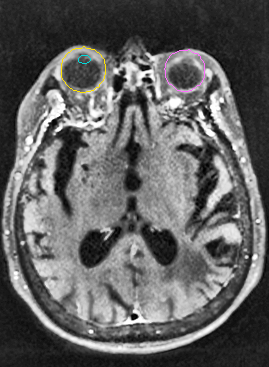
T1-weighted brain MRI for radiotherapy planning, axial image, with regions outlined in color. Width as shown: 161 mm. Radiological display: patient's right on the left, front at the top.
- Yellow: the right eye.
- Cyan: the right lens.
- Magenta: the left eye.